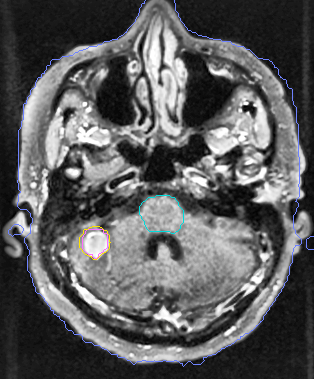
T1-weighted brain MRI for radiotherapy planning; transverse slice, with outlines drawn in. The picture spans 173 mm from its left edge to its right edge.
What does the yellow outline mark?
The planning target volume (PTV).
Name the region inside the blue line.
The external contour of the head.
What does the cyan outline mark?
The brainstem.
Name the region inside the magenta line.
The gross tumor volume (GTV) of a metastasis in the right cerebellar hemisphere.